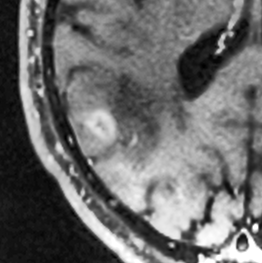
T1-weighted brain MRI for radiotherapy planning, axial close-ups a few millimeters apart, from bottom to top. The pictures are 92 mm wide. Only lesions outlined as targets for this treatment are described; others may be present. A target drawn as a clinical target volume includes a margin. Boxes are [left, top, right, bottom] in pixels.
Axial: 10 mm across and 10 mm from front to back, box [87, 112, 115, 141].
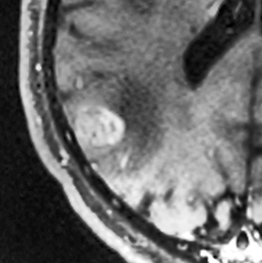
Axial: 18 mm across and 16 mm from front to back, box [76, 103, 127, 148].
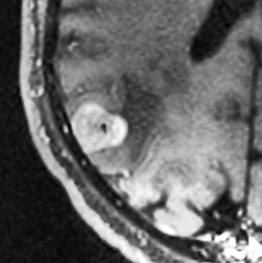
Axial: 20 mm across and 19 mm from front to back, box [72, 103, 130, 156].
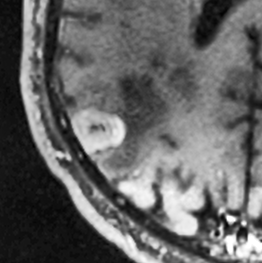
Axial: 20 mm across and 16 mm from front to back.
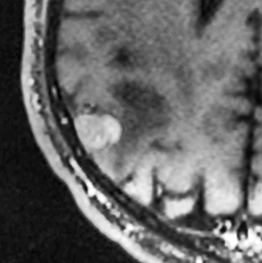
Axial: 17 mm across and 13 mm from front to back, box [76, 114, 123, 152].
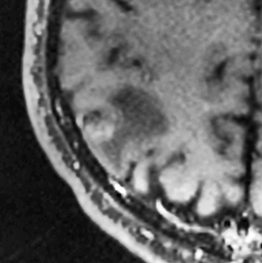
Axial: 12 mm across and 8 mm from front to back, box [83, 121, 116, 145].
- Target: a metastasis in the right parietal lobe, 20 x 19 x 18 mm (transverse, anteroposterior, craniocaudal), 2.9 mL.